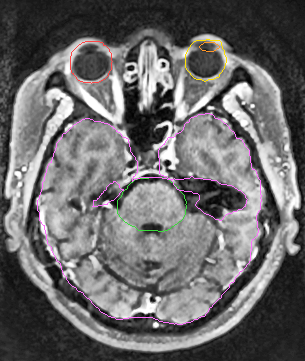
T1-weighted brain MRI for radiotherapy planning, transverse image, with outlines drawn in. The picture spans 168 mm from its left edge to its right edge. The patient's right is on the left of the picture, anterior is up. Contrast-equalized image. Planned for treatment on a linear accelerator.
- Green: the planning risk volume of the brainstem, which adds a margin to it.
- Magenta: the brain.
- Red: the right eye.
- Orange: the left lens.
- Yellow: the left eye.